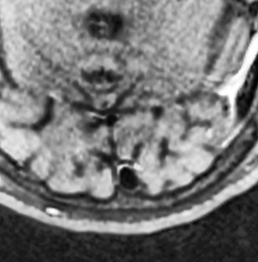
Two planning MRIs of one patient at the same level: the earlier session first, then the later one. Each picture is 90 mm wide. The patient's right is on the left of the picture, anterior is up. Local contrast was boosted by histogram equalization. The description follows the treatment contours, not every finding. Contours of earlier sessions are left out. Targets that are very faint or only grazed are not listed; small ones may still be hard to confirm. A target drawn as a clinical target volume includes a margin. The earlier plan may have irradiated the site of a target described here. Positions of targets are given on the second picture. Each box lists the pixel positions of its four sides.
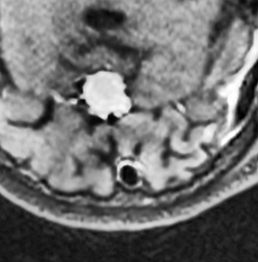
On the later scan a metastasis in the cerebellum was outlined as a new target, 22 x 20 mm, position box left=70, top=77, right=128, bottom=128; the earlier plan had no target here.